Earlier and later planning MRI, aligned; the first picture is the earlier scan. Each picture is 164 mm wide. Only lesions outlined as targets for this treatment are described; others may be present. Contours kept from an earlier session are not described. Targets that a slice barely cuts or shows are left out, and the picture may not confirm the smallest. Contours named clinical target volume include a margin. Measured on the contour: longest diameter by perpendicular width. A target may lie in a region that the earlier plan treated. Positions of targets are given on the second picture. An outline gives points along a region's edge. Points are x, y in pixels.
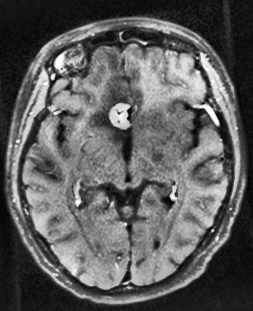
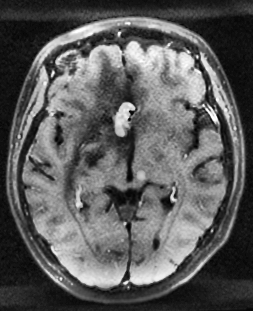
On the later scan the metastasis in or next to the ventricles was outlined again, 23 x 12 mm, position outline 124,102 130,102 136,109 129,112 132,119 128,121 130,122 124,136 120,136 116,133 115,115. Its outlined volume was 3.9 mL in the earlier plan and is 4.9 mL now. On the later scan a metastasis on the left was outlined as a new target, 6 mm, position outline 139,171 145,172 145,178 144,179 139,179 138,178 138,172; the earlier plan had no target here.